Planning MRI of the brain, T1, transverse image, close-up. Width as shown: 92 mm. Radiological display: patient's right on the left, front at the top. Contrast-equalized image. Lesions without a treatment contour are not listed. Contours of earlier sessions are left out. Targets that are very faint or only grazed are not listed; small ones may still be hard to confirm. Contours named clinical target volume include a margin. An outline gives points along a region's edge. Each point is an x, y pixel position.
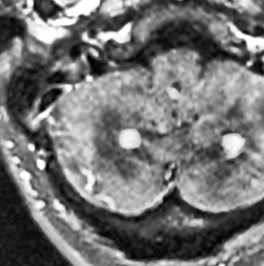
A metastasis in the right cerebellar hemisphere measures 9 mm; position: outline (128, 126) (140, 129) (144, 141) (140, 149) (124, 149) (121, 146) (121, 132). There is a metastasis in the left cerebellar hemisphere, 10 mm, at outline (226, 132) (239, 132) (248, 141) (248, 148) (245, 152) (234, 160) (228, 157) (222, 144) (222, 137).